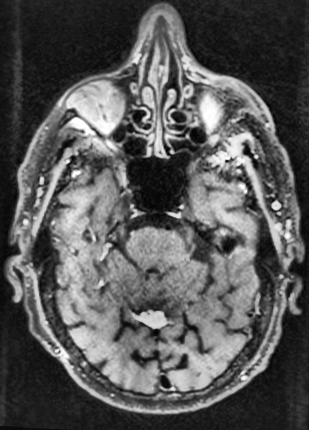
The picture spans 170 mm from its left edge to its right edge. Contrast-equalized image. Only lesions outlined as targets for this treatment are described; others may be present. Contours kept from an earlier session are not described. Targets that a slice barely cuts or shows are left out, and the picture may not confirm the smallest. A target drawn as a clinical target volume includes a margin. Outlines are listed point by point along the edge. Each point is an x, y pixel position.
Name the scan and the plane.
Planning MRI of the brain, T1, axial image.
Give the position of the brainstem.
outline 145,229 176,235 187,254 187,267 165,275 133,267 126,244
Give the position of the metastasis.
A metastasis in the cerebellum measures 18 x 13 mm; position: outline 148,311 162,312 164,314 168,327 163,332 153,334 149,330 135,322.